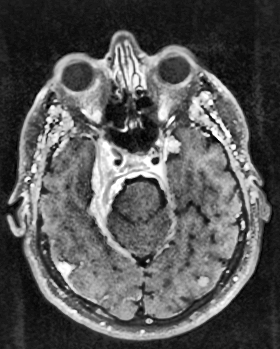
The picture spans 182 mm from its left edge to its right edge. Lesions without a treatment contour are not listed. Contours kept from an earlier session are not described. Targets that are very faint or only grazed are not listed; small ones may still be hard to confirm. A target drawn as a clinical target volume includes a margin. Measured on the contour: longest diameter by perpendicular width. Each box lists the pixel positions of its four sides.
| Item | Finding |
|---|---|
| Study | T1-weighted MRI of the head; axial slice |
| Target | metastasis on the left, 7 x 6 mm, box left=198, top=277, right=206, bottom=286 |